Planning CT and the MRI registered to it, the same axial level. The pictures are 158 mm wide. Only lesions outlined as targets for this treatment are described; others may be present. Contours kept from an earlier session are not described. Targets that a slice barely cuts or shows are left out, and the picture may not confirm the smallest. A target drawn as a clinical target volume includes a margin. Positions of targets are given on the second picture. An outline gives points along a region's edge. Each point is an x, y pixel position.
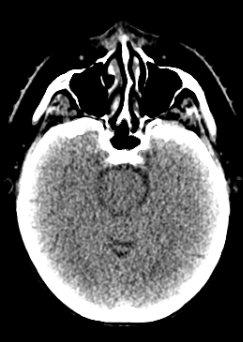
Brainstem: outline 110,174 143,177 145,196 136,205 135,212 126,215 124,210 120,210 115,215 109,211 98,186.
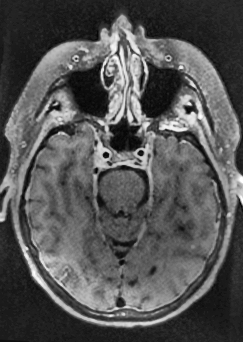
There is a metastasis in the left temporal lobe, 4 mm, at outline 191,245 195,245 195,249 191,249.